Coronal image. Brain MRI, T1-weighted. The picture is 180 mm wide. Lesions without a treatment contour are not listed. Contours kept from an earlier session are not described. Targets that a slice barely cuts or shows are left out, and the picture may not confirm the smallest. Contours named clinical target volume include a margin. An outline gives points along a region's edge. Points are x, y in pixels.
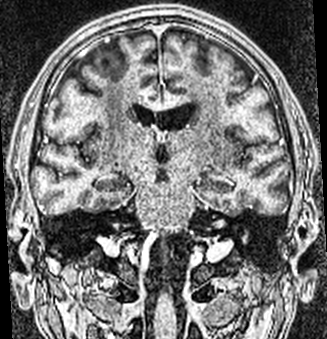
A lesion in the right internal auditory canal measures 17 x 7 mm; position: outline 103,220 117,220 120,224 131,224 131,228 128,228 125,232 109,232 106,228 101,227. There is a lesion in the left internal auditory canal, 12 x 10 mm, at outline 225,217 230,218 231,231 212,232 211,230 214,222 216,220 223,220.